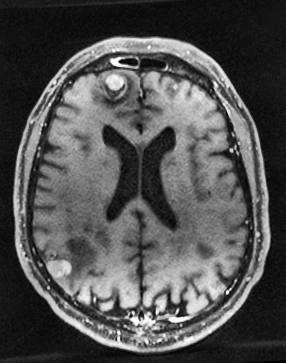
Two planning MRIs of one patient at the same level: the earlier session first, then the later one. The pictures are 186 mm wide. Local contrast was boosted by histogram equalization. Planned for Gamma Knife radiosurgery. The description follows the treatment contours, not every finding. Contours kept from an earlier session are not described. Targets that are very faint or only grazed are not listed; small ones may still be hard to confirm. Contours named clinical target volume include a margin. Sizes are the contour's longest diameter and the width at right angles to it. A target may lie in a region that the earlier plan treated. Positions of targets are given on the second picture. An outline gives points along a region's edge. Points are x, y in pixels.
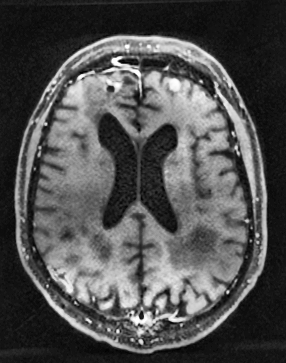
Findings: On the later scan a metastasis in the left frontal lobe was outlined as a new target, 9 x 8 mm, position outline 173,79 176,79 181,86 179,91 173,91 169,89 168,84; the earlier plan had no target here.